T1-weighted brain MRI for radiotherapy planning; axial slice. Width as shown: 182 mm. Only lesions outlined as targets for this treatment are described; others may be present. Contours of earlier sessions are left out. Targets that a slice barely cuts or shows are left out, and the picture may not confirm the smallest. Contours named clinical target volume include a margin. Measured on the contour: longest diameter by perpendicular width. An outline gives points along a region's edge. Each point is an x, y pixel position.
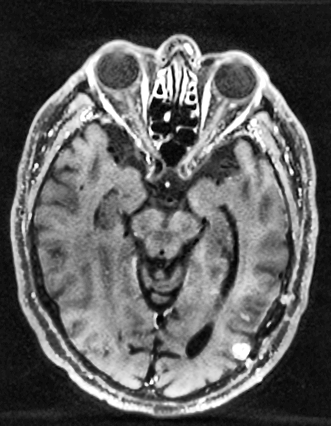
{"target": "metastasis in the left occipital lobe, 11 mm, outline (236, 343) (246, 343) (252, 347) (247, 359) (241, 360) (234, 355) (233, 346)"}